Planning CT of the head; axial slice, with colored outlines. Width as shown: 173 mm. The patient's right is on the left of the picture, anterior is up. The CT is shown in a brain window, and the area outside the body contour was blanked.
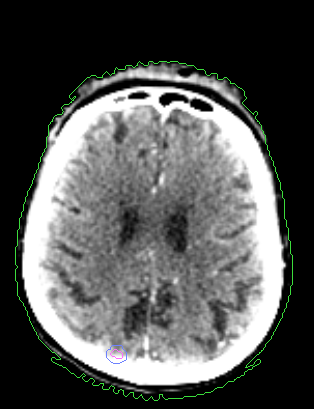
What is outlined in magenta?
The gross tumor volume (GTV) of a metastasis in the right parietal region.
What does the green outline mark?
The external contour of the head.
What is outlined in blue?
The planning target volume (PTV).